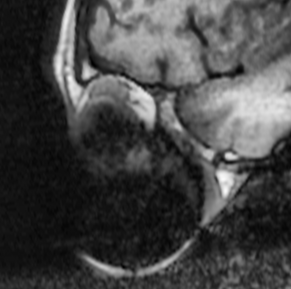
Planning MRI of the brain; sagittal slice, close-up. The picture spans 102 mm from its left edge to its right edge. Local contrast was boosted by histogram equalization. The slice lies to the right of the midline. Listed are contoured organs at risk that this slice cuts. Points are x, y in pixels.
- Right eye: (107, 128).